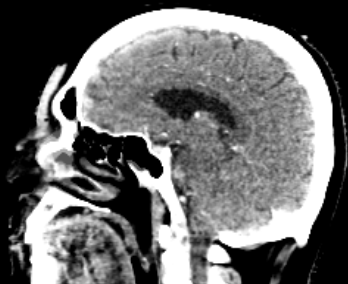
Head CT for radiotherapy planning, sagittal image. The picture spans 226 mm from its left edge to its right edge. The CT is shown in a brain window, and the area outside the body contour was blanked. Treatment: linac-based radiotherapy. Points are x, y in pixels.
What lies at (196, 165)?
The brainstem.
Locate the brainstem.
(196, 165)
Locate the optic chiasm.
(158, 138)